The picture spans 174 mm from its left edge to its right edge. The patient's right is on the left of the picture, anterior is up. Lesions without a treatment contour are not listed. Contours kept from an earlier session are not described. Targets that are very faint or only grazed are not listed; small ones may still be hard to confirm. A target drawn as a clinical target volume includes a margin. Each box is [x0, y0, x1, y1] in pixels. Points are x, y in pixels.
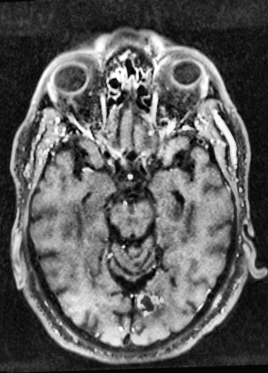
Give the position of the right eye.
box [57, 56, 100, 99]
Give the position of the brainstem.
box [109, 199, 154, 240]
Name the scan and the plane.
Planning MRI of the brain, T1, axial image.
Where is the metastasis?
A metastasis on the left, 18 x 17 mm: box [138, 292, 165, 317].